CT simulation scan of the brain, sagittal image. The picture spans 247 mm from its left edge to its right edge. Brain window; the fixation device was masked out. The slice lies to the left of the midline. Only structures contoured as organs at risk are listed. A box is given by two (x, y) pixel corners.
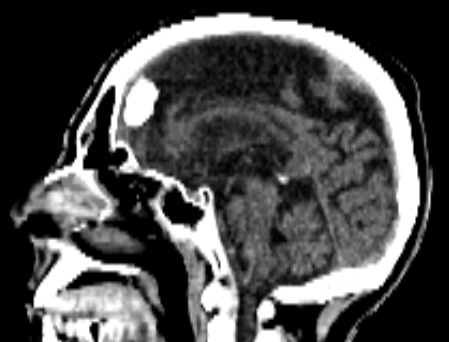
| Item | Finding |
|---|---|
| Optic chiasm | box (191, 177)-(205, 181) |